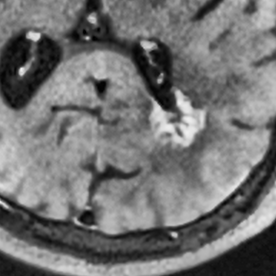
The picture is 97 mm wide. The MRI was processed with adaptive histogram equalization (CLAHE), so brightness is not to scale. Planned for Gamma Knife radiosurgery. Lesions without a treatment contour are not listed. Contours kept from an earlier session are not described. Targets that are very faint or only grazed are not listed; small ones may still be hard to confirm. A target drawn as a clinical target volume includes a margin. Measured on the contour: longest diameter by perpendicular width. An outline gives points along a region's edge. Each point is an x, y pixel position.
Findings: Planning MRI of the brain, T1; transverse slice, close-up. A metastasis in the left periventricular region, 23 x 20 mm: outline 172,84 208,113 202,139 183,151 172,151 157,138 148,114 154,95 166,106 172,103.
Impression: Metastasis in the left periventricular region.